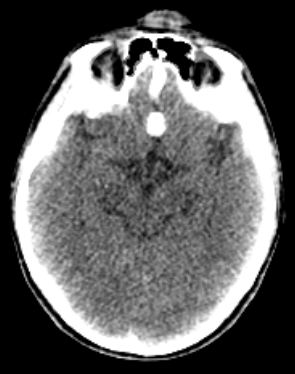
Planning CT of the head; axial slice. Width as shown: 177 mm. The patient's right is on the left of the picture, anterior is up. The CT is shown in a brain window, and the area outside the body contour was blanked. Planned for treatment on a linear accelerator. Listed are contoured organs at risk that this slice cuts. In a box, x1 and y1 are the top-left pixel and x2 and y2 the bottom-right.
- Position of the optic chiasm: box x1=130 y1=159 x2=169 y2=173.
- Position of the brainstem: box x1=117 y1=185 x2=177 y2=233.